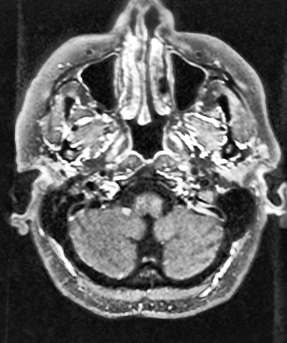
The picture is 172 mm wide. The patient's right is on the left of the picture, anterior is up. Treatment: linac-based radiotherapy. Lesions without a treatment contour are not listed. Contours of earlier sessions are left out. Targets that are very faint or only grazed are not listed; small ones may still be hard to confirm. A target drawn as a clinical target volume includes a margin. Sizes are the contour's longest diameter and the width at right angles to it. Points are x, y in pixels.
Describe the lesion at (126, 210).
A metastasis of 6 x 5 mm lies in the right cerebellopontine region.
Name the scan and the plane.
Planning MRI of the brain, T1; transverse slice.